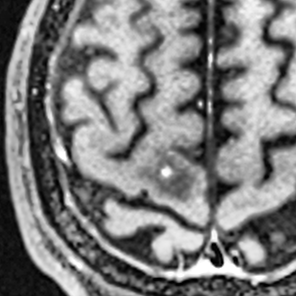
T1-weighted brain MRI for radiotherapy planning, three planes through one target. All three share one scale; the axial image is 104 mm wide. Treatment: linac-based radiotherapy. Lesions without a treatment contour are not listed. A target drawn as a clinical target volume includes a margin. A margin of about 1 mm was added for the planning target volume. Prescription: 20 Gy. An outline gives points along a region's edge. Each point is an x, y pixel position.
Axial: 5 mm across and 6 mm from front to back.
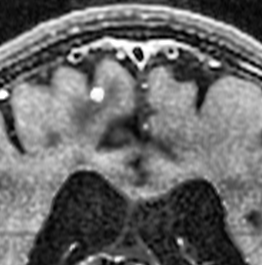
Coronal: 5 mm wide and 6 mm high.
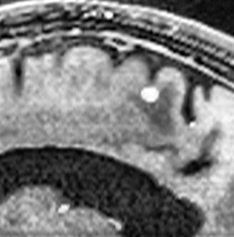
Sagittal: 6 mm from front to back and 6 mm high, outline 146,90 151,90 158,100 154,107 146,107 140,98.
Findings: Target: a metastasis in the right frontal lobe, 5 x 7 x 6 mm (transverse, anteroposterior, craniocaudal), 0.08 mL.